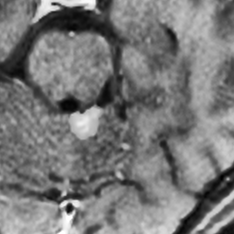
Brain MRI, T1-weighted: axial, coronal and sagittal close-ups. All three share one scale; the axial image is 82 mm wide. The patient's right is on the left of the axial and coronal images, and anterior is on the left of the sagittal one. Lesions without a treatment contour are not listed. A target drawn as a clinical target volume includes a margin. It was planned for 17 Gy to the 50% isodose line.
Axial: 11 mm across and 9 mm from front to back.
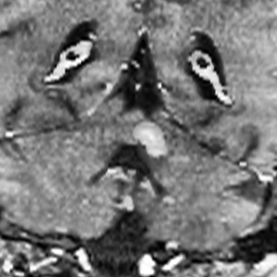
Coronal: 12 mm wide and 12 mm high.
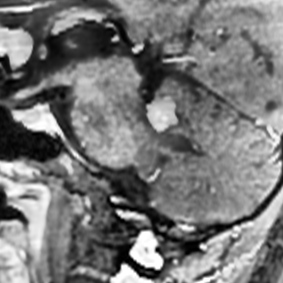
Sagittal: 10 mm from front to back and 11 mm high.
The metastasis in the left cerebellar hemisphere measures 12 mm from side to side, 10 mm from front to back and 12 mm in height, with a volume of 0.62 mL. It lies 2 mm from the brainstem.